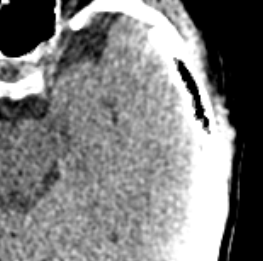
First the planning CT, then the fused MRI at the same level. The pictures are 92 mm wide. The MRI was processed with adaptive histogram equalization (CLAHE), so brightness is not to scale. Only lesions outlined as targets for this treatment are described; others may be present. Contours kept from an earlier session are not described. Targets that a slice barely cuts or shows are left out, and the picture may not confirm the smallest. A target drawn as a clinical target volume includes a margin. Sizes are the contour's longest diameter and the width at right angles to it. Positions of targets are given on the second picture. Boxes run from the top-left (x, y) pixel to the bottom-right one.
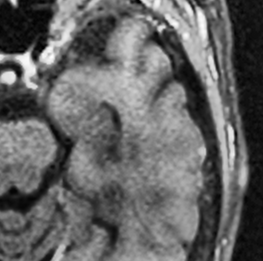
A metastasis in the left temporal lobe measures 4 mm; position: box (199, 148) to (207, 158).